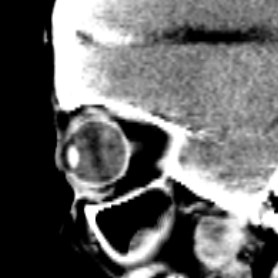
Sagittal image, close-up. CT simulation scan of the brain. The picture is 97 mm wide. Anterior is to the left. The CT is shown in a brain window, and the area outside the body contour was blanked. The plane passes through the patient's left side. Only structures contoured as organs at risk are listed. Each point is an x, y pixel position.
{"left lens": "(75, 159)", "left eye": "(97, 157)"}